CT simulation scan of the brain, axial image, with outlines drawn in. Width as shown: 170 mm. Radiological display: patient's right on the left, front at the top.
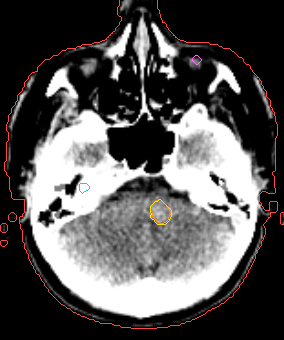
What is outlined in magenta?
The left eye.
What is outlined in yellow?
The planning target volume (PTV).
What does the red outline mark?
The external contour of the head.
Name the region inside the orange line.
The gross tumor volume (GTV) of a metastasis in the left posterior fossa.
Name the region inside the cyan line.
The right cochlea.